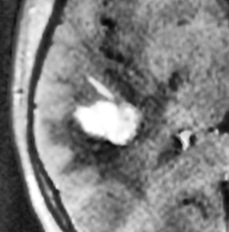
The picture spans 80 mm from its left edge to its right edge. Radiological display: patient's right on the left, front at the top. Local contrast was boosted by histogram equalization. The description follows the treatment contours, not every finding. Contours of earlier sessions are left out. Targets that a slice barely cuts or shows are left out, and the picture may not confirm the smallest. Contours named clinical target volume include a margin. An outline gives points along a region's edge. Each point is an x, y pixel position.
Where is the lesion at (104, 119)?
On the right, a metastasis of 28 x 22 mm.
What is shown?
T1-weighted brain MRI for radiotherapy planning; axial slice, close-up.